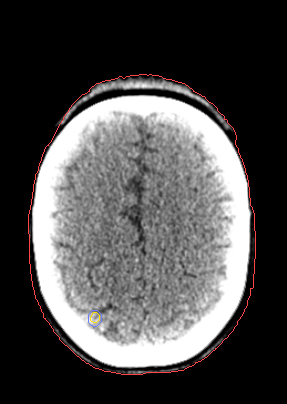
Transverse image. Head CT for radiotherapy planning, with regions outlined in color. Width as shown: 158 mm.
- Yellow: the gross tumor volume (GTV) of a metastasis in the right parietal lobe.
- Blue: the planning target volume (PTV).
- Red: the external contour of the head.